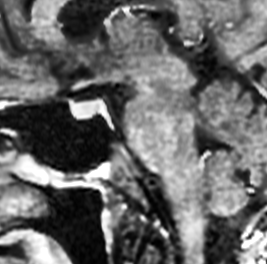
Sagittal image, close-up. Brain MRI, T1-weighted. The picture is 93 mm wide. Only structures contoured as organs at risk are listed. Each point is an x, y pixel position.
{"brainstem": "(156, 120)", "optic chiasm": "(77, 86)"}